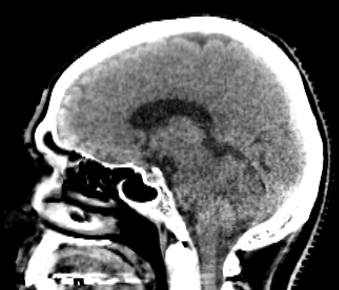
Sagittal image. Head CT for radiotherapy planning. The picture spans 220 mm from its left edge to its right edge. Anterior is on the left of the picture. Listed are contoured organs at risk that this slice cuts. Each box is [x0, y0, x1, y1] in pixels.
- Brainstem: box [169, 144, 219, 244].